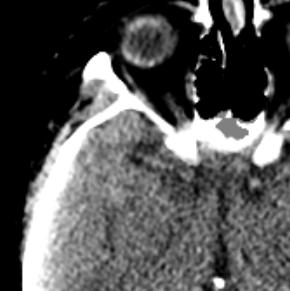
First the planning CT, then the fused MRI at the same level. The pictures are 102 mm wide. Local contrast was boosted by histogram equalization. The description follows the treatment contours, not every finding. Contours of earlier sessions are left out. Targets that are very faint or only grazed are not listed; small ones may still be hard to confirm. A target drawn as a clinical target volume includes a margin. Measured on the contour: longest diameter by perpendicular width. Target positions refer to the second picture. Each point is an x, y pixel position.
Position of the right eye: (148, 36).
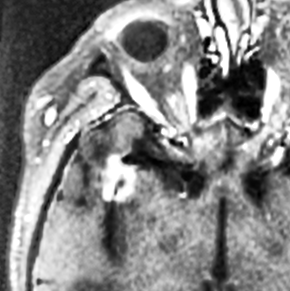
- A metastasis in the right temporal lobe, 17 x 13 mm: (119, 181).